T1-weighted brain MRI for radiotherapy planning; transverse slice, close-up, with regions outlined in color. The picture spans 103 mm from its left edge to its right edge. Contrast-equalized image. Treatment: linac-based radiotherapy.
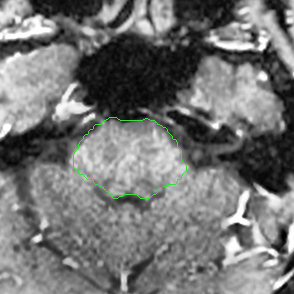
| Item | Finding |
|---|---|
| Green | the brainstem |